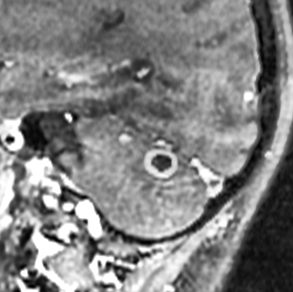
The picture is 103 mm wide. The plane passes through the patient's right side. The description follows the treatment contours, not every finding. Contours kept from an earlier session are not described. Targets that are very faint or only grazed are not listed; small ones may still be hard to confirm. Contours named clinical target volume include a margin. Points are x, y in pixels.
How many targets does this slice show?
Three.
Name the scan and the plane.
Planning MRI of the brain, T1; sagittal slice, close-up.
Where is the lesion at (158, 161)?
A metastasis of 12 x 10 mm lies in the right cerebellar hemisphere.
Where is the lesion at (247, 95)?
A metastasis of 4 mm lies in the right occipital lobe.